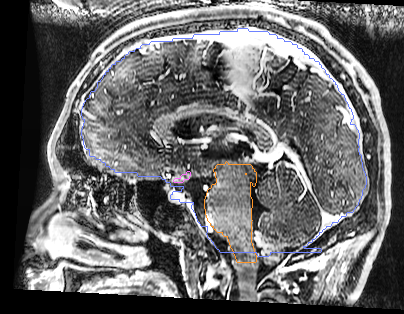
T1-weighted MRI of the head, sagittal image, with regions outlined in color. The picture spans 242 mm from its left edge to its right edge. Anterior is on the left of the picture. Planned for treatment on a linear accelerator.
{"orange": "the brainstem", "magenta": "the optic chiasm", "blue": "the brain"}